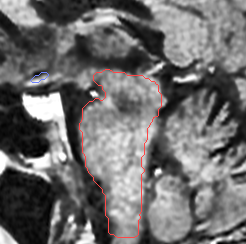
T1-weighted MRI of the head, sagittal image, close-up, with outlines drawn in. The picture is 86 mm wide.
- Blue: the optic chiasm.
- Red: the brainstem.